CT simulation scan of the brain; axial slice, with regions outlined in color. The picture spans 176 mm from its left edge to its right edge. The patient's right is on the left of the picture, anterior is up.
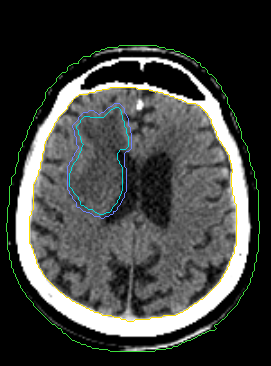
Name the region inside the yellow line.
The brain.
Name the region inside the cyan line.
The clinical target volume on the right.
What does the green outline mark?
The external contour of the head.
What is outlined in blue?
The planning target volume (PTV).